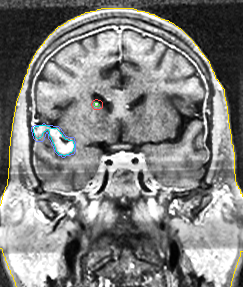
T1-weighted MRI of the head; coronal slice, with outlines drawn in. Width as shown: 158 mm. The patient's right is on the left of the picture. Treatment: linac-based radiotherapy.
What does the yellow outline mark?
The external contour of the head.
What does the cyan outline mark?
The gross tumor volume (GTV) of a metastasis in the right temporal lobe.
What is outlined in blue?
The planning target volume (PTV).
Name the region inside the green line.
The gross tumor volume (GTV) of a metastasis in the right frontal lobe.
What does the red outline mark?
The planning target volume (PTV).